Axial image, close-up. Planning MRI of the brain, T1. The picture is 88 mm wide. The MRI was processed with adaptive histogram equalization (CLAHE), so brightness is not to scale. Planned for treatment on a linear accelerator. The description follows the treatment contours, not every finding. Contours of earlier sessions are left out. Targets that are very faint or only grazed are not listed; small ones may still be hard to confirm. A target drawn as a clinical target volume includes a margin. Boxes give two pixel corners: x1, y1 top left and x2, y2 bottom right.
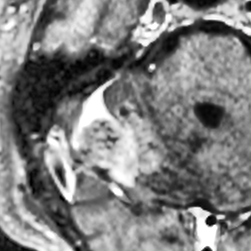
There is a clinical target volume in the right posterior fossa, 34 x 32 mm, at box x1=72 y1=99 x2=160 y2=197.